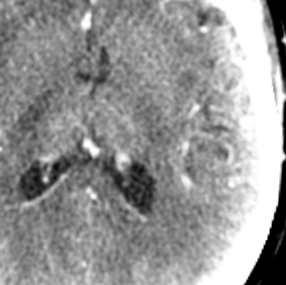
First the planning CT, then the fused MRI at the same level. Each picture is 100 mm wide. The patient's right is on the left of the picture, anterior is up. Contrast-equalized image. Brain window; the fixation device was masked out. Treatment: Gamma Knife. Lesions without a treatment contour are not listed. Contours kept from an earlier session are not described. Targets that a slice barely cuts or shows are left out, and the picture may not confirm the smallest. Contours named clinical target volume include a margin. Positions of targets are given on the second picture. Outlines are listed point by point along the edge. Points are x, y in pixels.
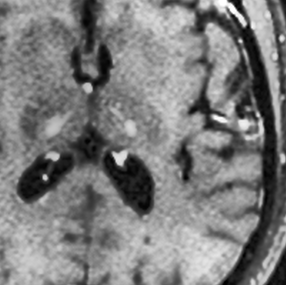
Findings: There is a metastasis in the right deep gray matter region, 7 x 5 mm, at outline 56,118 63,123 57,133 49,135 47,134 47,127 51,120. A metastasis in the left deep gray matter region measures 2 mm; position: outline 117,103 120,103 120,108 115,106. There is a metastasis in the left deep gray matter region, 4 mm, at outline 129,121 134,124 134,133 129,133 125,128. There is a metastasis in the left temporoparietal region, 4 mm, at outline 239,120 247,120 251,125 241,129.